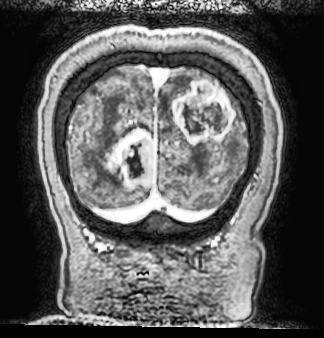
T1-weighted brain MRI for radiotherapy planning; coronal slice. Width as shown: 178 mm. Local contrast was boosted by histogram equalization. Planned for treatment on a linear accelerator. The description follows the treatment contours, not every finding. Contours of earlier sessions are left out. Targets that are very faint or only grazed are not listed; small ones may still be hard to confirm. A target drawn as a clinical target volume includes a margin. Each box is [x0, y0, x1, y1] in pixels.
{"target 1": "metastasis in the right parieto-occipital region, 35 x 31 mm, box [104, 128, 158, 191]", "target 2": "metastasis in the left parietal lobe, 36 x 35 mm, box [173, 81, 235, 145]"}